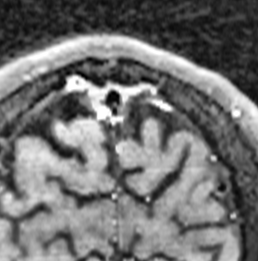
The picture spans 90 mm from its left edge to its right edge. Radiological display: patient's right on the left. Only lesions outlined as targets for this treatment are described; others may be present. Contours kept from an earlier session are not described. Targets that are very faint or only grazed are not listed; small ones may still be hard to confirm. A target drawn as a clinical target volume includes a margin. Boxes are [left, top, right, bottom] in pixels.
Planning MRI of the brain, T1; coronal slice, close-up. There is a metastasis in the left paracentral lobule, 4 mm, at box [115, 145, 122, 154].